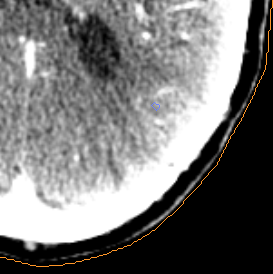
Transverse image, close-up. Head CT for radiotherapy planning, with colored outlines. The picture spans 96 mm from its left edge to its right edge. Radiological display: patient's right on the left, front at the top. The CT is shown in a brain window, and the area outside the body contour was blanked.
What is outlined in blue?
The gross tumor volume (GTV) of a metastasis in the left parieto-occipital region.
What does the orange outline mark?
The external contour of the head.